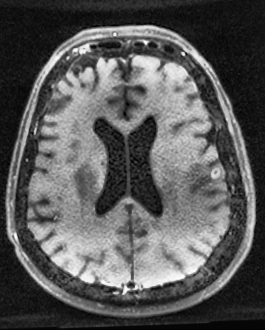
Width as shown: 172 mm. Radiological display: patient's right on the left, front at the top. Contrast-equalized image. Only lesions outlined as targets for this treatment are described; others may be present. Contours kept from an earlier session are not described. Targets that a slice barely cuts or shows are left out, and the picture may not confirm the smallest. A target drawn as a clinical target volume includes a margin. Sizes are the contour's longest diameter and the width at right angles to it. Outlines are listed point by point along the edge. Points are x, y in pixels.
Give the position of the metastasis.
A metastasis in the left frontoparietal region, 8 x 6 mm: outline (215, 169) (219, 169) (221, 171) (221, 176) (218, 179) (213, 180) (211, 179) (211, 172).
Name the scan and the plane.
Transverse image. Head MRI for radiotherapy planning.